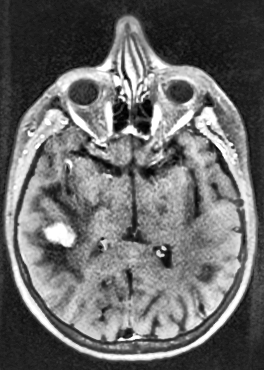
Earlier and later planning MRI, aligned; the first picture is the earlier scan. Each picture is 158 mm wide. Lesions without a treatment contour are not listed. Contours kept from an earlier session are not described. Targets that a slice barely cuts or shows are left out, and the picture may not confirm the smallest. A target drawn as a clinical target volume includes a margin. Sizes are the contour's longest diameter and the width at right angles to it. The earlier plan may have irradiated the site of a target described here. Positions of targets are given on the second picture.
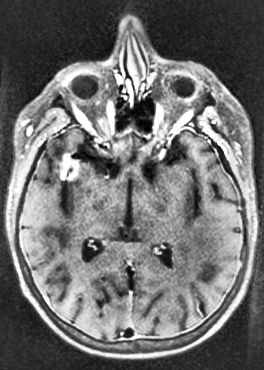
New target on the later scan: a metastasis in the right temporal lobe, 18 x 13 mm. The earlier plan had no target at this site.